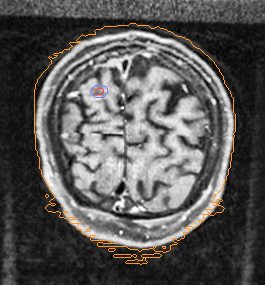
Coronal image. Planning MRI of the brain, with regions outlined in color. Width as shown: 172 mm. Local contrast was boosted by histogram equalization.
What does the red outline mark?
The gross tumor volume (GTV) of a metastasis in the right parietal lobe.
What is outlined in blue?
The planning target volume (PTV).
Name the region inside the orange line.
The external contour of the head.